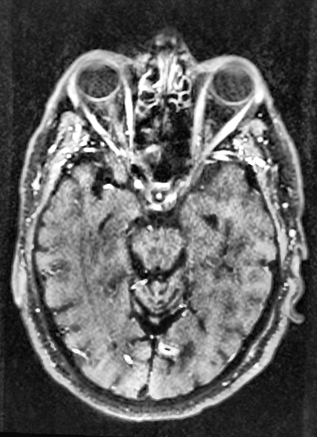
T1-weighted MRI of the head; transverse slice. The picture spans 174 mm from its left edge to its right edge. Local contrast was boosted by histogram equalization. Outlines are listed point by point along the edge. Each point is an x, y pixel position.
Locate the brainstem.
outline 149,224 174,225 184,234 184,248 170,271 147,272 141,259 133,255 134,238
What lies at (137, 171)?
The right optic nerve.
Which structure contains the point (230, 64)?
The left lens.
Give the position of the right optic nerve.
outline 114,122 118,128 117,136 113,133 113,129 111,127 111,124; outline 133,163 136,163 142,169 142,177 134,177
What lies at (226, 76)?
The left eye.